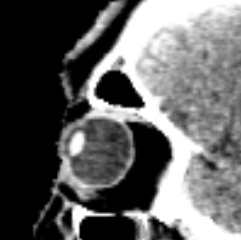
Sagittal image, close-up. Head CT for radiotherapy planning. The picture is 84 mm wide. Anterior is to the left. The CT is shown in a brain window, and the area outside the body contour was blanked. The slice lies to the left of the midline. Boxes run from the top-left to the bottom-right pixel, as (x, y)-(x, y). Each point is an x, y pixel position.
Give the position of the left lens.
box (70, 130)-(86, 156)
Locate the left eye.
box (60, 116)-(133, 188)
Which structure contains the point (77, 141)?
The left lens.